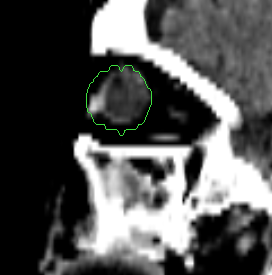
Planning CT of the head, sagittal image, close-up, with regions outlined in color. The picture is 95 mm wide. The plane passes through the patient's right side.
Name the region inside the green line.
The right eye.